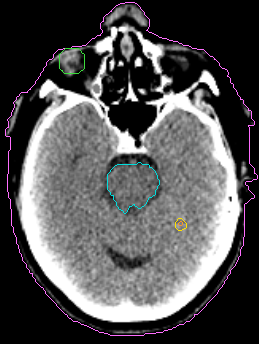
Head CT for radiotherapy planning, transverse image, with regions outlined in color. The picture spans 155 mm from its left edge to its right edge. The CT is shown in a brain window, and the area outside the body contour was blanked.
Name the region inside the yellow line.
The planning target volume (PTV).
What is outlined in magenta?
The external contour of the head.
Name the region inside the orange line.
The gross tumor volume (GTV) of a metastasis on the left.
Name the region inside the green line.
The right eye.
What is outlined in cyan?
The brainstem.